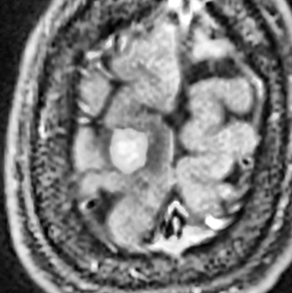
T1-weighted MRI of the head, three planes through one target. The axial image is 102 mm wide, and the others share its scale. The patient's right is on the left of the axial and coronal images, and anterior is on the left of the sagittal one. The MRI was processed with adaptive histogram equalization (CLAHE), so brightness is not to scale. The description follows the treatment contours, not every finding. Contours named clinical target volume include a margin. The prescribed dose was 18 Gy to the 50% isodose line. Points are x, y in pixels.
Axial: 15 mm across and 16 mm from front to back, (129, 147).
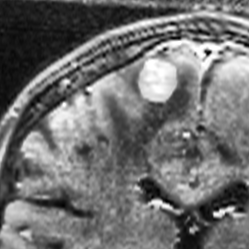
Coronal: 15 mm wide and 15 mm high.
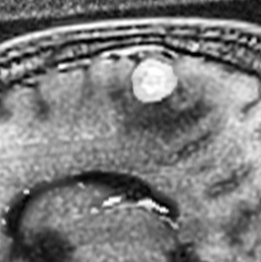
Sagittal: 16 mm from front to back and 15 mm high.
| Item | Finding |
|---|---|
| Target | metastasis in the right frontal lobe, 15 x 16 x 15 mm, 1.7 mL |